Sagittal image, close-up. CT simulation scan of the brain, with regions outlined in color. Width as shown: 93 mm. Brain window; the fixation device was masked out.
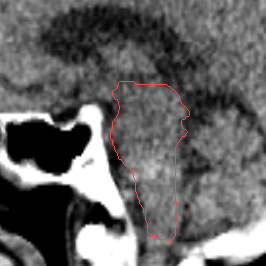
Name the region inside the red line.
The brainstem.